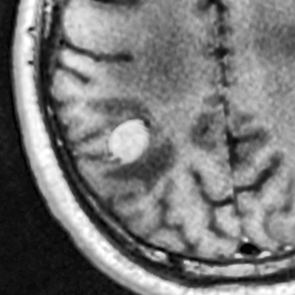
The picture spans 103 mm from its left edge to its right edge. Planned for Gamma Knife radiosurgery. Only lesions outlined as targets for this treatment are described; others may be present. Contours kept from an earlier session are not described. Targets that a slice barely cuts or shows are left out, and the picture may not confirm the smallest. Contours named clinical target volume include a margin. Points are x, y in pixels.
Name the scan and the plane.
Planning MRI of the brain, transverse image, close-up.
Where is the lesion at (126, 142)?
In the right posterior parietal lobe, a metastasis of 16 x 13 mm.